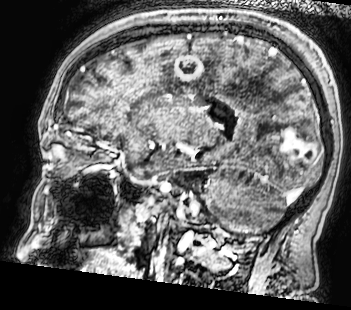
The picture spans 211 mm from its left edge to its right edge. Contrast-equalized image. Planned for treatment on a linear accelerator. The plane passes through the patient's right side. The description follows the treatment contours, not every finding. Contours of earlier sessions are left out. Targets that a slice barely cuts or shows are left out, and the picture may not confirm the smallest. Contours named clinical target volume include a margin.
T1-weighted brain MRI for radiotherapy planning; sagittal slice. There is a metastasis in the right frontal lobe, 18 x 16 mm. A metastasis of 29 x 22 mm lies in the right parieto-occipital region.